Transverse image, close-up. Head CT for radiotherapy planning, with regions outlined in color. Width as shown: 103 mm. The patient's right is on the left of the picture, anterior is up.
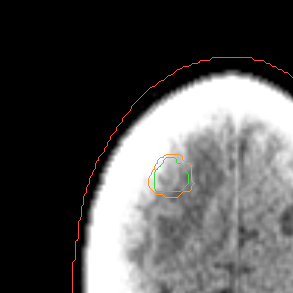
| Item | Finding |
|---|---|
| Green | the gross tumor volume (GTV) of a metastasis in the right frontal lobe |
| Orange | the planning target volume (PTV) |
| Red | the external contour of the head |